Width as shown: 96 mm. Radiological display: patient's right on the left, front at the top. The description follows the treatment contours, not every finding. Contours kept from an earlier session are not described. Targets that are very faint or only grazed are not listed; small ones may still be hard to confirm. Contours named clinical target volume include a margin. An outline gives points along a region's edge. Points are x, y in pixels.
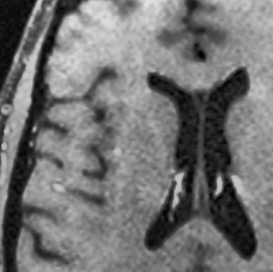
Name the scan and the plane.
Transverse image, close-up. T1-weighted brain MRI for radiotherapy planning.
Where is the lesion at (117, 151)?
A metastasis of 2 mm lies on the right.